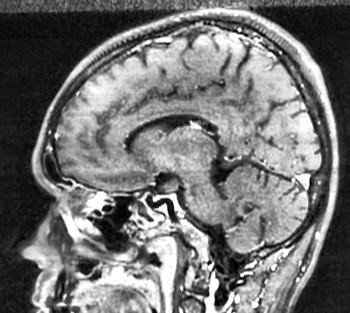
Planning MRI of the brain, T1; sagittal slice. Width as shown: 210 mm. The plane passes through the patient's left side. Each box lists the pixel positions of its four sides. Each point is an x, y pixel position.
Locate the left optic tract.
box left=166, top=174, right=172, bottom=179
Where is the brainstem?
box left=175, top=161, right=234, bottom=229
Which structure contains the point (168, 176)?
The left optic tract.